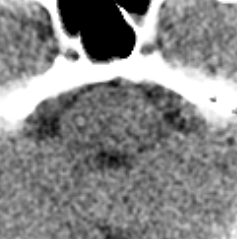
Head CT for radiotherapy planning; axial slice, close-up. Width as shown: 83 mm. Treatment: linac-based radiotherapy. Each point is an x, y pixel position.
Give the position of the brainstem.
(105, 115)